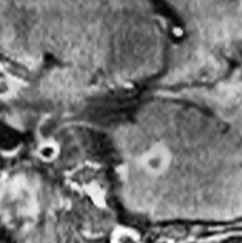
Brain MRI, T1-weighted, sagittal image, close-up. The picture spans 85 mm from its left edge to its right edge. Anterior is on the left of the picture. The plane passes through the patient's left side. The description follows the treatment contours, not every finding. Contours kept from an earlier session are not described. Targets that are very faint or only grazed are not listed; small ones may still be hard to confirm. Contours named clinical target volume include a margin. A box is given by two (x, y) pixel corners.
Findings: There is a metastasis in the left cerebellar hemisphere, 14 x 11 mm, at box (139, 142)-(171, 179).
Impression: Metastasis in the left cerebellar hemisphere.